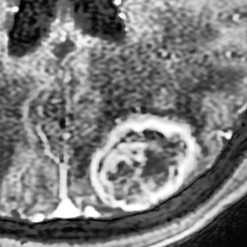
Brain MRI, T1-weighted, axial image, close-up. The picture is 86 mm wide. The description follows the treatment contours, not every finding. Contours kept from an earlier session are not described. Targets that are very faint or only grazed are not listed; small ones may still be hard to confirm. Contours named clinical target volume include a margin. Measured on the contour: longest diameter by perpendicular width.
Findings: There is a metastasis in the left parietal lobe, 40 x 31 mm.
Impression: Metastasis in the left parietal lobe.